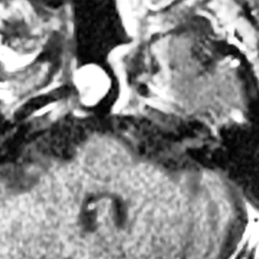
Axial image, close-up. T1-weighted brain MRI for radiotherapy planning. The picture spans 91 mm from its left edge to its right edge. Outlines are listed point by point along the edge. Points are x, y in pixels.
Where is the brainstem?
outline 91,136 119,138 144,161 144,179 128,199 72,192 66,163